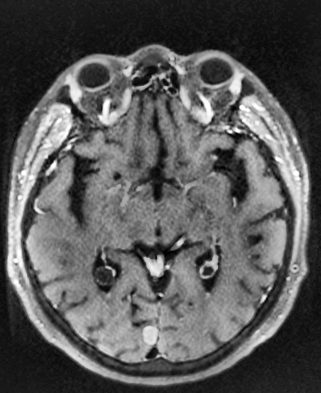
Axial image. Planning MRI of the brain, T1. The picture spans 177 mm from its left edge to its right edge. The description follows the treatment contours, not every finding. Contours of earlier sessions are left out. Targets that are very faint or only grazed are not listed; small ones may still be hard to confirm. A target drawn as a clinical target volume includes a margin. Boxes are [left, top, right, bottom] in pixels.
In the right occipital lobe, a metastasis of 10 x 8 mm. The right eye is at box [78, 61, 109, 91]. The left eye is at box [199, 56, 231, 86].